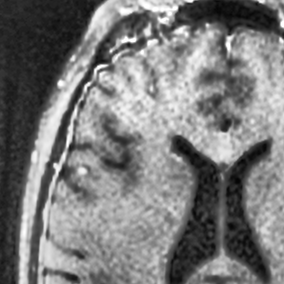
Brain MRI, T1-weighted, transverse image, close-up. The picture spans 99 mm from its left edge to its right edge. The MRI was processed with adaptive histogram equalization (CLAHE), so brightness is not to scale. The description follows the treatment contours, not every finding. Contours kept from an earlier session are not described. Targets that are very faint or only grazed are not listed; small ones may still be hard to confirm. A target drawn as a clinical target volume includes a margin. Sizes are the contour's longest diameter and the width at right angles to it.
{"target 1": "metastasis in the right frontotemporal region, 4 mm", "target 2": "metastasis in the right frontal lobe, 4 mm"}